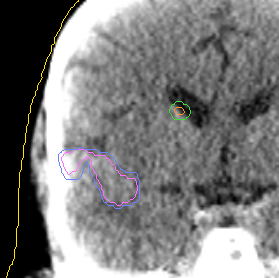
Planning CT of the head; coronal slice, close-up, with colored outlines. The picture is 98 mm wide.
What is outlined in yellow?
The external contour of the head.
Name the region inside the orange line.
The gross tumor volume (GTV) of a metastasis in the right frontal lobe.
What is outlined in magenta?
The gross tumor volume (GTV) of a metastasis in the right temporal lobe.
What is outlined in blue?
The planning target volume (PTV).
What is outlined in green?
The planning target volume (PTV).